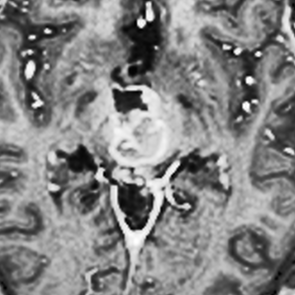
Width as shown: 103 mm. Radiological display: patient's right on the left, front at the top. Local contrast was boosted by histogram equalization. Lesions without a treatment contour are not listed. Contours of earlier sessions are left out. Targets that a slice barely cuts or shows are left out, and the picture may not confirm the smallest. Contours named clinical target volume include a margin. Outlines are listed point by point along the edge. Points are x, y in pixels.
- Brain MRI, T1-weighted; axial slice, close-up.
- A tumor, 31 x 24 mm: outline 137,83 159,95 168,152 153,166 132,169 112,158 112,125 114,87.